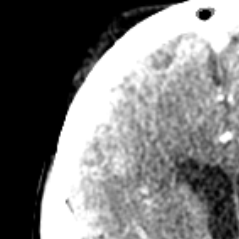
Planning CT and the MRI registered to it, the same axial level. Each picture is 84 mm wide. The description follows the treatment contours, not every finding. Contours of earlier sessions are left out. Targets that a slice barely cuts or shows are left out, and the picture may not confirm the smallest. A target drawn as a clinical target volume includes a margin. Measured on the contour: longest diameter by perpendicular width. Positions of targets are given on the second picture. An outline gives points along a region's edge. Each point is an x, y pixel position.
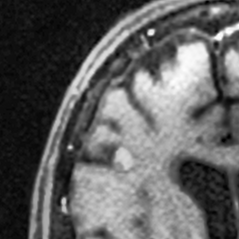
- A metastasis in the right frontal lobe, 9 mm: outline 121,147 127,147 135,159 135,165 128,171 119,171 115,166 115,152.